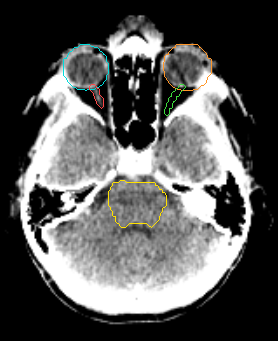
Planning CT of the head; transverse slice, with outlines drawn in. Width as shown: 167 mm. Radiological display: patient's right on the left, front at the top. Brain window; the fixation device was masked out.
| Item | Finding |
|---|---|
| Orange | the left eye |
| Yellow | the brainstem |
| Green | the left optic nerve |
| Cyan | the right eye |
| Red | the right optic nerve |